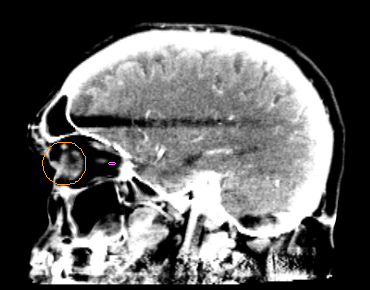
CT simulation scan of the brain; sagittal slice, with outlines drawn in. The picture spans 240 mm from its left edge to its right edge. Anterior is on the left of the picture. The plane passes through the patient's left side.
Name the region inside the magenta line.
The left optic nerve.
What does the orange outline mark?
The left eye.